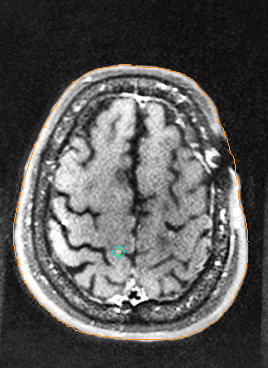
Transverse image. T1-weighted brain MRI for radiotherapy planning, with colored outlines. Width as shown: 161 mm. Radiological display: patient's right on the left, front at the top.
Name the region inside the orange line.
The external contour of the head.
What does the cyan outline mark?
The planning target volume (PTV).
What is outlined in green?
The gross tumor volume (GTV) of a metastasis in the right frontal lobe.